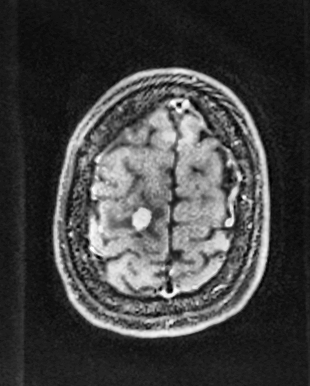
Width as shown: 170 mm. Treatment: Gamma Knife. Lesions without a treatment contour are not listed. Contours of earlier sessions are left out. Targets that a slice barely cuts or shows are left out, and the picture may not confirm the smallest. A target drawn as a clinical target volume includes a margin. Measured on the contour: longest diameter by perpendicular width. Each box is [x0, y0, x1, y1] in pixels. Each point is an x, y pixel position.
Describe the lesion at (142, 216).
A metastasis of 10 mm lies in the right frontal lobe.
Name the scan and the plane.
Brain MRI, T1-weighted, transverse image.